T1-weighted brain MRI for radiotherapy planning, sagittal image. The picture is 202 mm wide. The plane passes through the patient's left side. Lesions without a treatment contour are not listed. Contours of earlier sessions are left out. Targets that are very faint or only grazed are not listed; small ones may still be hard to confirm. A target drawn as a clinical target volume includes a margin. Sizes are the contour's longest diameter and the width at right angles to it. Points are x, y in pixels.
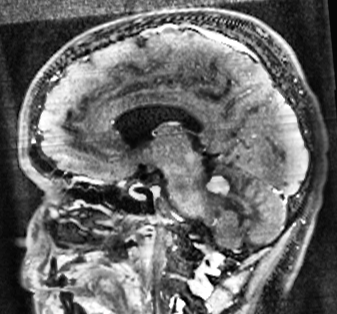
There is a metastasis on the left, 6 mm. In the left cerebellar hemisphere, a metastasis of 14 x 12 mm. The brainstem is at (187, 188). Left optic nerve: (124, 180). Position of the left optic tract: (148, 169).